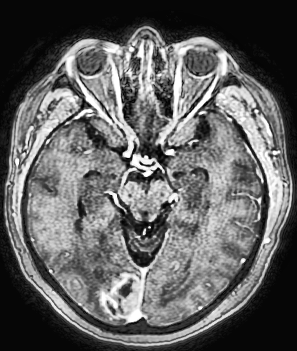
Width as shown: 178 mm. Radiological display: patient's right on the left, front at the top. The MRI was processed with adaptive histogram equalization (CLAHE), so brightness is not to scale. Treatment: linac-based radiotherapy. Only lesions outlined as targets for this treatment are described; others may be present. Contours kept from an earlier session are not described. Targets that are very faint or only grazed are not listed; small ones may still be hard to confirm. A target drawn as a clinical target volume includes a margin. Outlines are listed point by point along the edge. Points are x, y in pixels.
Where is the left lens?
outline 198,47 203,47 207,49 207,52 203,52 201,54 198,54 196,52 193,52 194,49
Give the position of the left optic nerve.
outline 192,89 194,89 194,96 191,101 191,104 187,107 183,114 181,115 180,120 175,126 173,128 170,128 172,122 178,118 184,107 184,105 186,103 188,94
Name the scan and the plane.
Axial image. Brain MRI, T1-weighted.
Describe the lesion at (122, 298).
In the right parieto-occipital region, a metastasis of 31 x 27 mm.